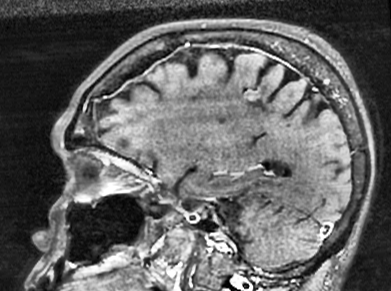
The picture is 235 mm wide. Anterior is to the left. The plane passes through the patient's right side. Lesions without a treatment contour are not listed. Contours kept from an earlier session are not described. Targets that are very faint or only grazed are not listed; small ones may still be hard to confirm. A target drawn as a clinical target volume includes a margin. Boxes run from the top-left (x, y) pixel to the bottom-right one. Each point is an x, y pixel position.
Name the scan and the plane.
T1-weighted MRI of the head; sagittal slice.
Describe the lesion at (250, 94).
In the right precentral gyrus, a metastasis of 11 x 7 mm.